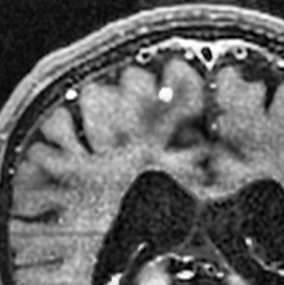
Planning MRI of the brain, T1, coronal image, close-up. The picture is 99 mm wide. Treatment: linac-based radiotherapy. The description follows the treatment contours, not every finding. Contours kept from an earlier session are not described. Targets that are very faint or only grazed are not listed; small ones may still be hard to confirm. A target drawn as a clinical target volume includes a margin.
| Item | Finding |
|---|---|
| Target | metastasis in the right frontal lobe, 6 x 5 mm |